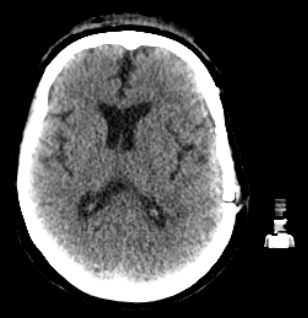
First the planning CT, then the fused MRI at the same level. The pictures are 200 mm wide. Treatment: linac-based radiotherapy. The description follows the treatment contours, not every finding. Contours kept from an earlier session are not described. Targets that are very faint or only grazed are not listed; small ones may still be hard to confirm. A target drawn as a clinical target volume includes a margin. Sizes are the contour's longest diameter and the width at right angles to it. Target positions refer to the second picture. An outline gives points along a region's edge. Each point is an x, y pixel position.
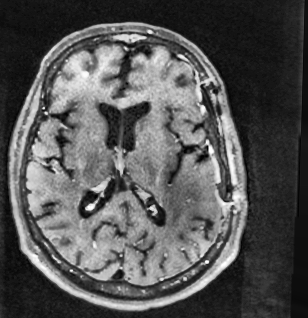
Findings: There is a metastasis in the right frontal lobe, 4 mm, at outline (84, 71) (88, 72) (87, 77) (82, 76).